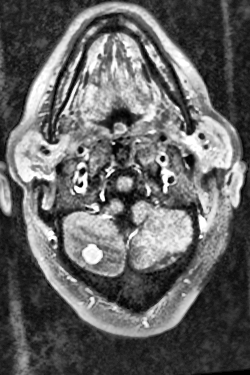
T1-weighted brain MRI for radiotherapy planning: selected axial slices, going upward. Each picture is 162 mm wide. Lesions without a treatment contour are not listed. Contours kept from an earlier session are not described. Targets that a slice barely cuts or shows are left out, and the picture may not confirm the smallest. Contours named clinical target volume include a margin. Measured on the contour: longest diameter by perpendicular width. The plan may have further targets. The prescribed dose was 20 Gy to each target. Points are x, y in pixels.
In the right cerebellar hemisphere, a metastasis of 14 mm.
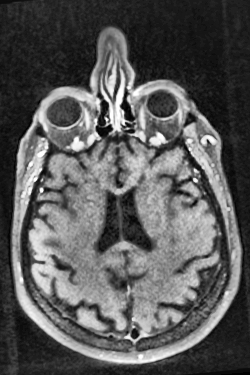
There is a metastasis in the left paracentral lobule, 3 mm, at (133, 318).
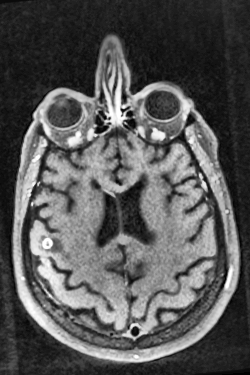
There is a metastasis in the right parietal lobe, 8 x 7 mm.
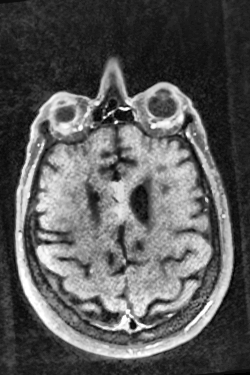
A metastasis in the right precentral gyrus, 4 mm: (90, 271).
Findings: The plan has four targets with a total volume of 1.3 mL. The largest is the metastasis in the right cerebellar hemisphere, 1.0 mL.